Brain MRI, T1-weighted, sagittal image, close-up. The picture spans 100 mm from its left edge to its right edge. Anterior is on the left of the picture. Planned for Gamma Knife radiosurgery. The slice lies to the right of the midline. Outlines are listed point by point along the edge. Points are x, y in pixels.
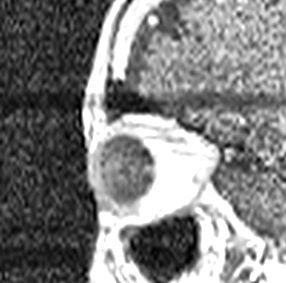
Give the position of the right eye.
outline 106,134 137,134 160,158 157,191 141,205 118,210 90,191 87,157